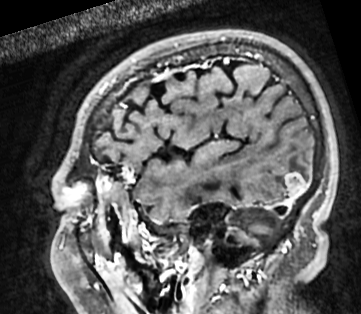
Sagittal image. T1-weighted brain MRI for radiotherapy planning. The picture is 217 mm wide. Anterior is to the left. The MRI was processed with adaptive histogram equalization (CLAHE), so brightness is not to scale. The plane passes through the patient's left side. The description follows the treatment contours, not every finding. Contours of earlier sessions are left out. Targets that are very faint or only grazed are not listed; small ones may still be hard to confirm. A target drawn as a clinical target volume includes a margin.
- A metastasis of 16 x 15 mm lies on the left.